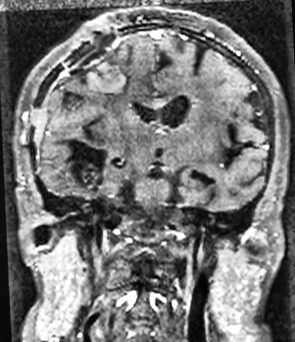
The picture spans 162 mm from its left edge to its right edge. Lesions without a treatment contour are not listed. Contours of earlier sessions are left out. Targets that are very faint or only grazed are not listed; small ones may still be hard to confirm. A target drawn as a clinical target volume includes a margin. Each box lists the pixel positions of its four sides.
T1-weighted MRI of the head; coronal slice. A surgical cavity of 47 x 33 mm lies in the right frontal region. Brainstem: box left=128, top=156, right=183, bottom=207. Position of the left cochlea: box left=200, top=217, right=210, bottom=225. Position of the right cochlea: box left=87, top=205, right=98, bottom=214.